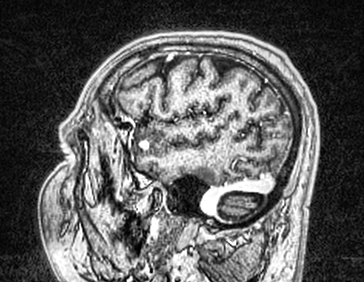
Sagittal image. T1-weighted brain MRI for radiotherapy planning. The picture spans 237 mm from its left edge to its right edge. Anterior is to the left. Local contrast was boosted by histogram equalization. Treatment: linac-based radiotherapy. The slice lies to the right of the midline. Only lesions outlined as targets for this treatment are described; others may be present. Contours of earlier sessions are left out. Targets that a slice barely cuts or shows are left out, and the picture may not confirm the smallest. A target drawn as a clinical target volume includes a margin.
- There is a metastasis in the right temporal lobe, 10 x 9 mm.